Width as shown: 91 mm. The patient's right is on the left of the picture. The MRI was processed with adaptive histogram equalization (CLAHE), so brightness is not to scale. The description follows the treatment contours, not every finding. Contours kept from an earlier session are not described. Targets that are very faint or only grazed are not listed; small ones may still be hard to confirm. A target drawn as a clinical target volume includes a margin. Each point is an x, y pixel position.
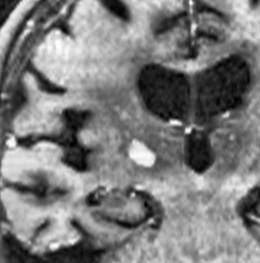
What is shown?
Coronal image, close-up. Planning MRI of the brain, T1.
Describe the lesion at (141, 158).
There is a metastasis in the right internal capsule, 12 x 8 mm.